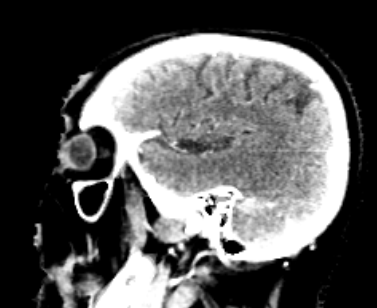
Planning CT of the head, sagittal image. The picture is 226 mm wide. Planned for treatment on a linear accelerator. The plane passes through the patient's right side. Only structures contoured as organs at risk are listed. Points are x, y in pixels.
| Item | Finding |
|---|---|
| Right eye | (79, 153) |